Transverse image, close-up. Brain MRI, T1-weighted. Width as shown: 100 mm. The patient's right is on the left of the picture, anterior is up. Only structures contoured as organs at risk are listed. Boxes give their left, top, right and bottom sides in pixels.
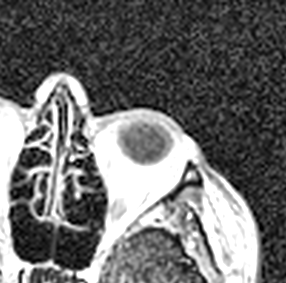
Findings: Left eye: box left=111, top=110, right=176, bottom=174.